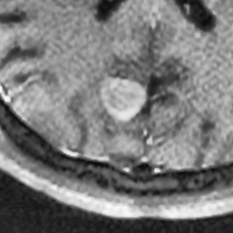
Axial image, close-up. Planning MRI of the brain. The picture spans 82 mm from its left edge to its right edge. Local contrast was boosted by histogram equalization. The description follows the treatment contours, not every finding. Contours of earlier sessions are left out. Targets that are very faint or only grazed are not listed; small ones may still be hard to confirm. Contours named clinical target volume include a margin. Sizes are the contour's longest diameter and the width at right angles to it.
On the right, a metastasis of 17 mm.